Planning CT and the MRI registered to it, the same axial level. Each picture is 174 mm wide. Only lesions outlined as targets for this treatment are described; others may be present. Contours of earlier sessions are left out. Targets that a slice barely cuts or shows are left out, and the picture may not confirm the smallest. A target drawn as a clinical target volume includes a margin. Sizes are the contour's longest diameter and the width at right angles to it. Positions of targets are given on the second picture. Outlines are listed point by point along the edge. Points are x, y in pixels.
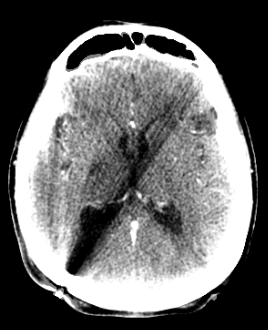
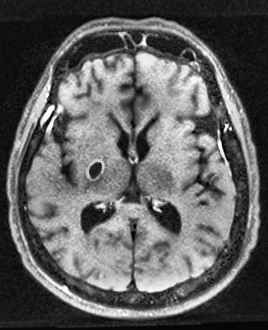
Findings: There is a metastasis in the right thalamus, 17 x 12 mm, at outline (93, 157) (104, 161) (105, 171) (100, 179) (90, 183) (85, 168).